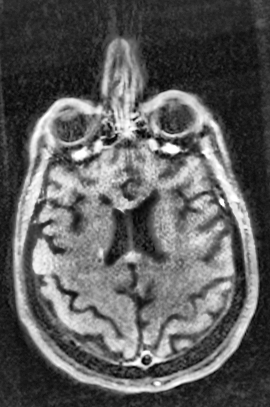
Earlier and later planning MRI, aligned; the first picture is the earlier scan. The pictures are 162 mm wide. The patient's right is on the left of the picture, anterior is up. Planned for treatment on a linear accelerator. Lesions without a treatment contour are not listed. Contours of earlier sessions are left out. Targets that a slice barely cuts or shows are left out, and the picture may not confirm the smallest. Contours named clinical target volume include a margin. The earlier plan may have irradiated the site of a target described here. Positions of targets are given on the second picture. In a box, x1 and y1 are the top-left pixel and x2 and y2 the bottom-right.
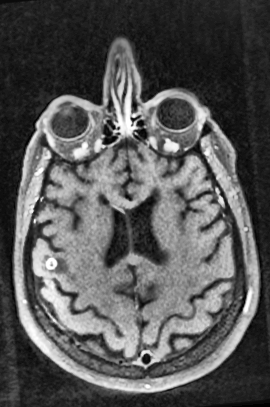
{"target 1": "new metastasis in the right parietal lobe, 8 x 7 mm, position box x1=45 y1=257 x2=56 y2=270, not a target earlier"}